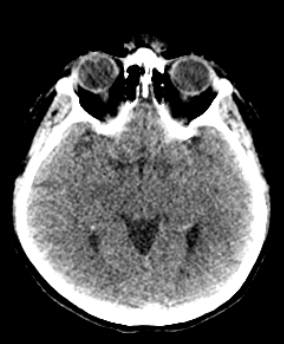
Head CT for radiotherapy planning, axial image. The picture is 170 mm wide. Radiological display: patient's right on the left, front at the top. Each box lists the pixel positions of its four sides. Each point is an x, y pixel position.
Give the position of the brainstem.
box left=109, top=175, right=177, bottom=219
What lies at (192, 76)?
The left eye.
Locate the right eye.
box left=75, top=51, right=118, bottom=93